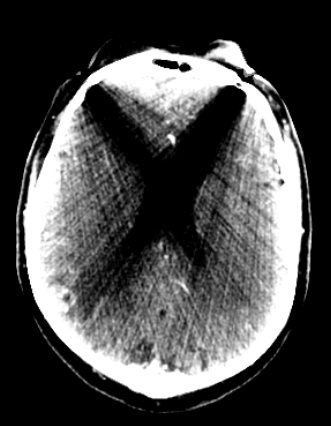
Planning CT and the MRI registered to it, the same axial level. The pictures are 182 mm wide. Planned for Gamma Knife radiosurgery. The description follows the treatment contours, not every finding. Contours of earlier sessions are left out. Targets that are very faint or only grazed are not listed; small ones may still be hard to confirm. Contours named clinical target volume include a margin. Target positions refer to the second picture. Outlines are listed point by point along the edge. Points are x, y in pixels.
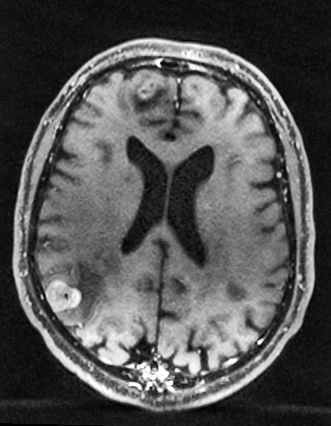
{"target 1": "metastasis in the right parietal lobe, 20 x 19 mm, outline 56,280 65,281 74,290 78,290 83,294 82,301 76,308 69,308 59,314 53,312 52,307 46,298 46,292 49,286", "target 2": "metastasis in the right frontal lobe, 11 mm, outline 145,78 155,82 156,90 152,95 142,95 137,90 138,82"}